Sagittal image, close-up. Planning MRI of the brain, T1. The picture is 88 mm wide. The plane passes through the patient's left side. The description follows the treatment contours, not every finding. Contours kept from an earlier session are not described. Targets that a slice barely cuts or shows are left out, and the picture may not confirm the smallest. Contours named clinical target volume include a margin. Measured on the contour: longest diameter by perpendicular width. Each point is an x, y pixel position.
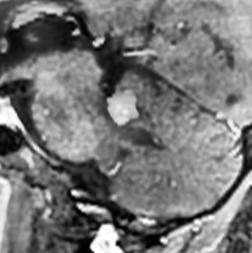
- A metastasis in the left cerebellar hemisphere measures 12 mm; position: (122, 104).